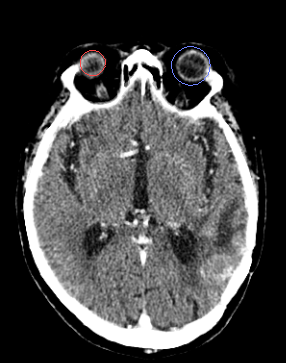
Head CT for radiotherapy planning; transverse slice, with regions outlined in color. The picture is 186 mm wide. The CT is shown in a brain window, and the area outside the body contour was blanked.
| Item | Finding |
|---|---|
| Blue | the left eye |
| Red | the right eye |